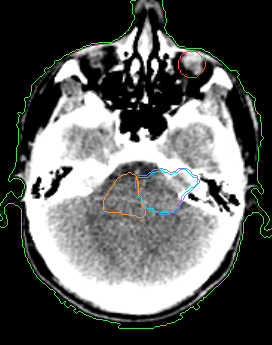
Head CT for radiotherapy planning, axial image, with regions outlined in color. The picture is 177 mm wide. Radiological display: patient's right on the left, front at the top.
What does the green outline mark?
The external contour of the head.
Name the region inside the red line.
The left eye.
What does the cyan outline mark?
The gross tumor volume (GTV) of a tumor on the left.
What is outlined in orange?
The brainstem.
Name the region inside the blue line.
The planning target volume (PTV).